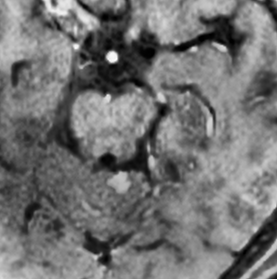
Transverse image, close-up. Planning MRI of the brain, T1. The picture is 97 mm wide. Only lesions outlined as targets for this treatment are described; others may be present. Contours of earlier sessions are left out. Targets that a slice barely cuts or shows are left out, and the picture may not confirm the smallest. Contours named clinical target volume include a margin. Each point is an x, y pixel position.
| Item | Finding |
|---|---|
| Target | metastasis in the left cerebellar hemisphere, 8 mm |
| Right optic nerve | (74, 10) |
| Brainstem | (99, 121) |